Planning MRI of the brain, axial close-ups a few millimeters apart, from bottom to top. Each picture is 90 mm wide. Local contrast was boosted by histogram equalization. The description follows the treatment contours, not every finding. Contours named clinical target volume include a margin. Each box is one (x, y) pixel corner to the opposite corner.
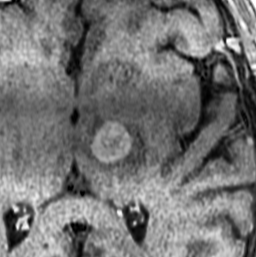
Axial: 14 mm across and 14 mm from front to back.
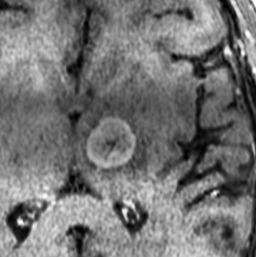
Axial: 17 mm across and 18 mm from front to back, box (90, 119) to (139, 170).
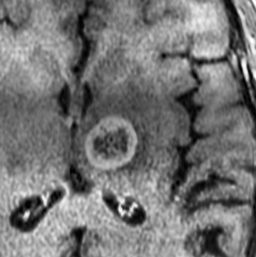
Axial: 18 mm across and 18 mm from front to back, box (88, 118) to (138, 170).
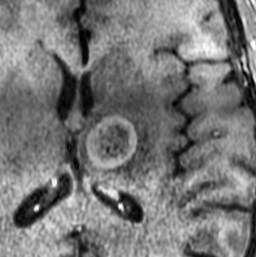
Axial: 18 mm across and 18 mm from front to back, box (87, 118) to (137, 168).
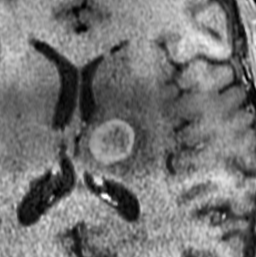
Axial: 15 mm across and 14 mm from front to back, box (90, 121) to (133, 161).
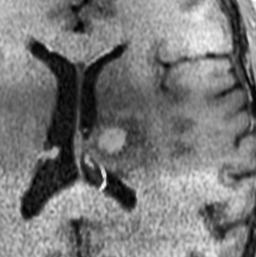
Axial: 8 mm across and 8 mm from front to back.
- Target: a metastasis in the left thalamus, 18 x 19 x 19 mm (transverse, anteroposterior, craniocaudal), 3.2 mL.